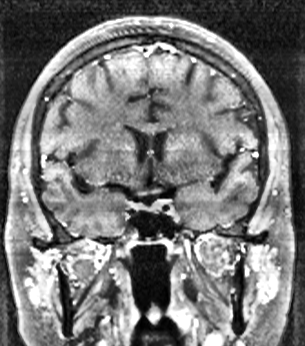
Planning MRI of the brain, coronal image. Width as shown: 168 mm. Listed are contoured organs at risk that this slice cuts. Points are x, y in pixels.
- The optic chiasm is at (151, 191).